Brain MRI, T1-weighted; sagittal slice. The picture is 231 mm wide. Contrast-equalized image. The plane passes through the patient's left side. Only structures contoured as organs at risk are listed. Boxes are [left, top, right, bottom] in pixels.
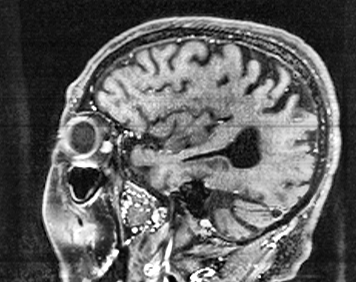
- Position of the left eye: box [65, 119, 100, 155].